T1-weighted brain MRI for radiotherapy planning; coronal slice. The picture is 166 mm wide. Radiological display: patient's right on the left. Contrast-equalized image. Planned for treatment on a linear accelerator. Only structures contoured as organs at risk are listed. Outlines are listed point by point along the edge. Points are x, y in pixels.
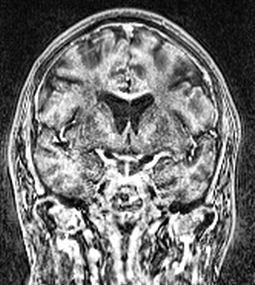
Optic chiasm: outline 117,157 132,157 133,160 141,160 141,163 139,163 138,166 135,163 132,163 130,161 119,161.